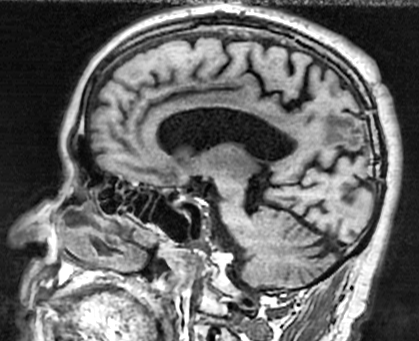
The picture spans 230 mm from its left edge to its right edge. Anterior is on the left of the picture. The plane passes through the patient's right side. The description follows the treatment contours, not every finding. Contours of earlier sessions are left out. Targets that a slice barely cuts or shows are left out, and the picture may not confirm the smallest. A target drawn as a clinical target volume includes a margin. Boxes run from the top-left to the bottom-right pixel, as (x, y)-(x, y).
Sagittal image. Planning MRI of the brain. A metastasis in the right parieto-occipital region, 12 mm: box (344, 120)-(365, 140).